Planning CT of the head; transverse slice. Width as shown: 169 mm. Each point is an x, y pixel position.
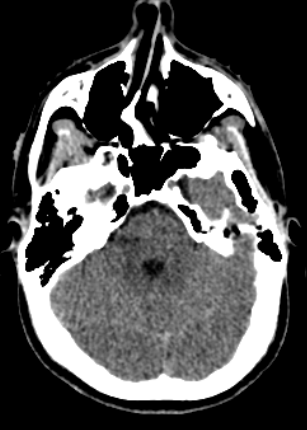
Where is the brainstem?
(161, 237)